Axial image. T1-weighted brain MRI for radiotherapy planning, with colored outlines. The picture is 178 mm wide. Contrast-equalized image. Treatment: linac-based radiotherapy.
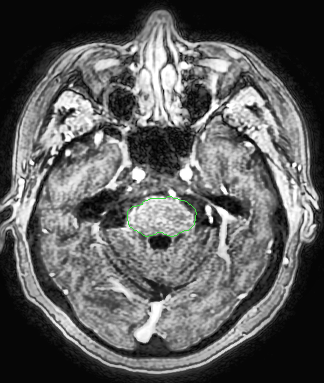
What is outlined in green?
The brainstem.